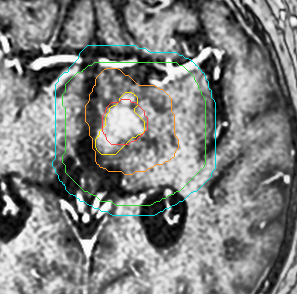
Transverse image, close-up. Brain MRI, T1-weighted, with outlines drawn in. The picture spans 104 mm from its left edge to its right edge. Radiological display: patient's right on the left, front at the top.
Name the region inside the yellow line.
The gross tumor volume (GTV) of a tumor on the left.
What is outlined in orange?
The region of high FLAIR signal.
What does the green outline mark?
The clinical target volume (CTV).
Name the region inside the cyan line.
The planning target volume (PTV).
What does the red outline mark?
The tumor volume as seen on PET.